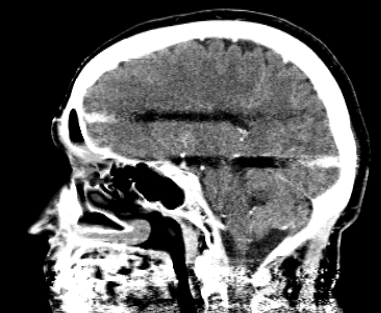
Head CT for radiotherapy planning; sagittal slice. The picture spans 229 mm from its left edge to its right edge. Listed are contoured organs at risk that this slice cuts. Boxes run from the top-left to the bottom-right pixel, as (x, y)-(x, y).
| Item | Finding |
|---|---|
| Brainstem | box (205, 161)-(251, 237) |